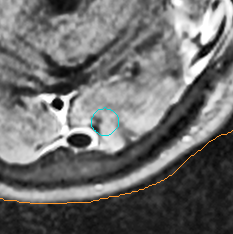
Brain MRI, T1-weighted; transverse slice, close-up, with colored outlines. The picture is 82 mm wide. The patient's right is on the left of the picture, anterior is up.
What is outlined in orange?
The external contour of the head.
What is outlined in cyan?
The prescription isodose surface of an earlier Gamma Knife session (20 Gy, 50% line).